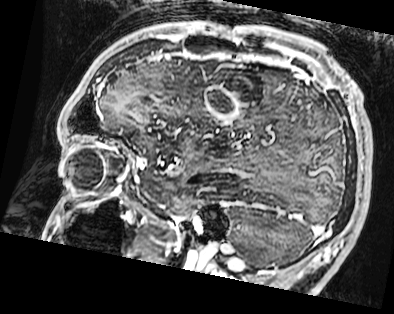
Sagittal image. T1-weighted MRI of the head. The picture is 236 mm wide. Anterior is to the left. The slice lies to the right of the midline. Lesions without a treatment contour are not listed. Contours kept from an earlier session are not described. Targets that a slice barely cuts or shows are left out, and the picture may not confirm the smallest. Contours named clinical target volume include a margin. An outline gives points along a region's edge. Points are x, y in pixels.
- A tumor in the right frontoparietal region, 43 x 40 mm: outline (228, 65) (253, 65) (269, 82) (267, 98) (257, 108) (257, 119) (244, 129) (217, 126) (204, 112) (201, 99) (206, 79) (215, 69) (226, 69).